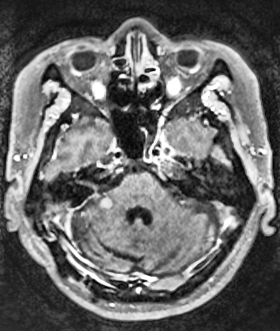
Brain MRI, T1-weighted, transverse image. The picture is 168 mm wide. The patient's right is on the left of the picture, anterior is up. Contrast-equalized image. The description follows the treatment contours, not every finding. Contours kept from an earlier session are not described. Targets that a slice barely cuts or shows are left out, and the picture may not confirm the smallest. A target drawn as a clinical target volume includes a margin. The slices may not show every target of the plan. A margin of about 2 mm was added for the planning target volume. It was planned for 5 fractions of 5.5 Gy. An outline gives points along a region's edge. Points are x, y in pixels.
A metastasis in the right cerebellar hemisphere, 7 x 6 mm: outline 105,197 113,202 110,208 100,206.
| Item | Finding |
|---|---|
| Targets | 1 |
| Target | metastasis in the right cerebellar hemisphere, 7 x 5 x 7 mm, 0.09 mL |
| Nearby organ at risk | brainstem, 4 mm away |